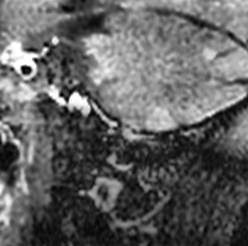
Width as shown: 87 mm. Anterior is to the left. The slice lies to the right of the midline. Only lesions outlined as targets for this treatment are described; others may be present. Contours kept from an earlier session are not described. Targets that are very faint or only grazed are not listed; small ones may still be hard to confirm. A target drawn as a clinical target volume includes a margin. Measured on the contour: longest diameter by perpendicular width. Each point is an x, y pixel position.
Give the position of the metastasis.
A metastasis in the right cerebellar hemisphere measures 11 x 10 mm; position: (156, 119).
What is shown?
T1-weighted brain MRI for radiotherapy planning; sagittal slice, close-up.